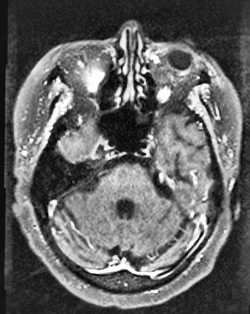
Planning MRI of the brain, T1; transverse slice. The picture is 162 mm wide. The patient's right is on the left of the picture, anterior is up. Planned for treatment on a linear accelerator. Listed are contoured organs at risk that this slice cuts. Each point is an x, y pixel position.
Left eye: (180, 57). The brainstem is at (133, 181).